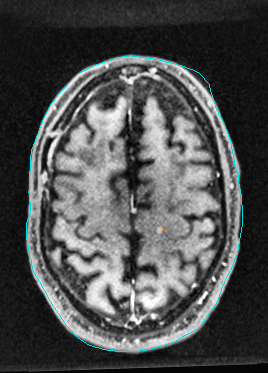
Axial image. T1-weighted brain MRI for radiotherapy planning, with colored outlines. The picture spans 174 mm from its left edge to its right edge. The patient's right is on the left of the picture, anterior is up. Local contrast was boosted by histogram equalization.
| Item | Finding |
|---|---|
| Orange | the gross tumor volume (GTV) of a metastasis in the left frontal lobe |
| Cyan | the external contour of the head |